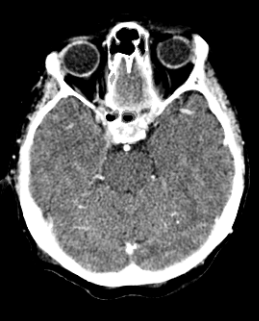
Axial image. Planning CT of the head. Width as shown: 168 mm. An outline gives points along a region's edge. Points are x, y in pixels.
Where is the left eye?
outline 175,36 187,42 189,58 183,65 170,67 160,60 159,47 165,38
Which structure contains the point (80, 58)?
The right eye.
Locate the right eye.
outline 78,38 89,41 99,52 99,65 87,78 71,75 61,64 63,50